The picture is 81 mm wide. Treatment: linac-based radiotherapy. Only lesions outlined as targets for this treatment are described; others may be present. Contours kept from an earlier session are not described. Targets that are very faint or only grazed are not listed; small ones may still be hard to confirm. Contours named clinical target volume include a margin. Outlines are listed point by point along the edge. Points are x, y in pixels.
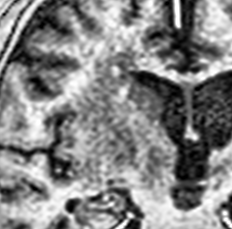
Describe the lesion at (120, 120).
A clinical target volume of 42 x 37 mm lies on the right.
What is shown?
T1-weighted brain MRI for radiotherapy planning, coronal image, close-up.